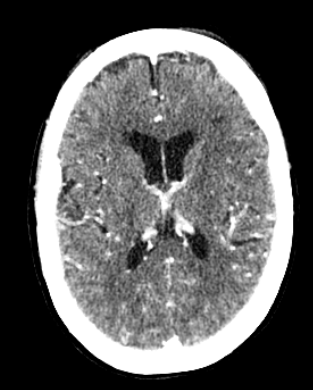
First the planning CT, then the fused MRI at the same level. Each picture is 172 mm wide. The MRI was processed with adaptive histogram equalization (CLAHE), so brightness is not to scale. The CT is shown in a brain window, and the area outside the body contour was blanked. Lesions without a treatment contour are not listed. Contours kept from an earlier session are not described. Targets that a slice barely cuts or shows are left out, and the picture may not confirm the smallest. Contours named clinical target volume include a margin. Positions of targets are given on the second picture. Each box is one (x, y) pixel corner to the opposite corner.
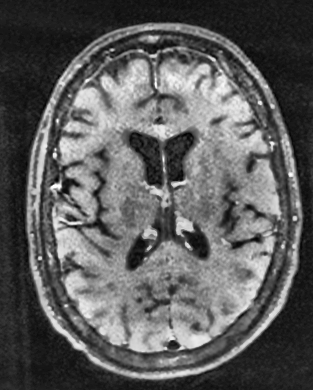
{"target": "metastasis in the left occipital lobe, 13 x 7 mm, box (186, 335) to (209, 349)"}